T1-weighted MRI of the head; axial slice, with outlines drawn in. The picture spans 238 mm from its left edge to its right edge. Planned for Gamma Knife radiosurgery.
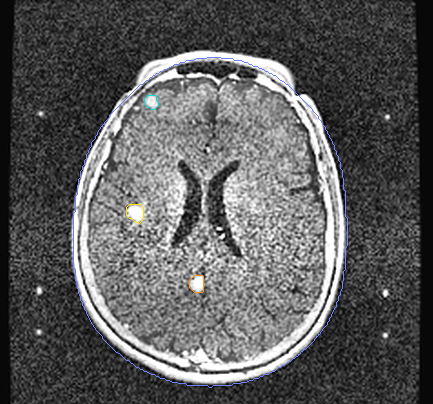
{"orange": "the gross tumor volume (GTV) of a metastasis", "yellow": "the gross tumor volume (GTV) of a metastasis on the right", "cyan": "the gross tumor volume (GTV) of a metastasis on the right", "blue": "the external contour of the head"}